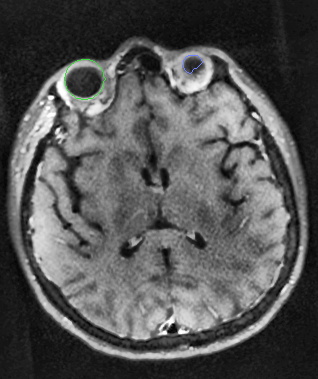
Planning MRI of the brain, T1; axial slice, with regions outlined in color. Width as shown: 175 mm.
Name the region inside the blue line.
The left eye.
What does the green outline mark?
The right eye.